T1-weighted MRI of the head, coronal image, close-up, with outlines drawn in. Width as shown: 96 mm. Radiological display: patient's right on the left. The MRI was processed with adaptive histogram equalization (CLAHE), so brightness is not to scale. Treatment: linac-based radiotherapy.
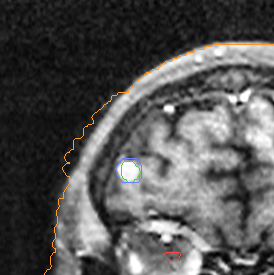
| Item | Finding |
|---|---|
| Green | the gross tumor volume (GTV) of a metastasis in the right frontal lobe |
| Blue | the combined planning target volume of several targets |
| Red | the right optic nerve |
| Orange | the external contour of the head |